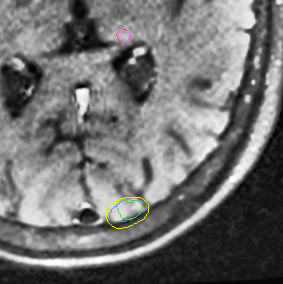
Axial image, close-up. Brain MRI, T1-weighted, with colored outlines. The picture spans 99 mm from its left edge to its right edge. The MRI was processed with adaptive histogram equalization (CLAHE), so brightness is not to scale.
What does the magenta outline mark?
The contour of a metastasis in the left thalamus, treated in an earlier session.
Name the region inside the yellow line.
A prescription isodose surface of an earlier Gamma Knife session.
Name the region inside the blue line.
The contour of a metastasis in the left occipital lobe, treated in an earlier session.
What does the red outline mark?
A prescription isodose surface of an earlier Gamma Knife session.
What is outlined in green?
The contour of a metastasis in the left occipital lobe, treated in an earlier session.